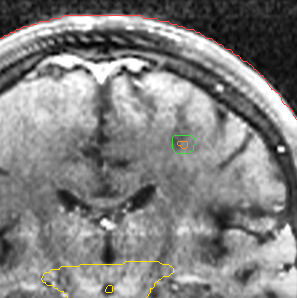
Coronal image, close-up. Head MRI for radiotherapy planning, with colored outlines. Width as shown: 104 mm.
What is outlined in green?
The planning target volume (PTV).
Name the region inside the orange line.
The gross tumor volume (GTV) of a metastasis in the left frontal lobe.
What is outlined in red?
The external contour of the head.
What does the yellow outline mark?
The brainstem.